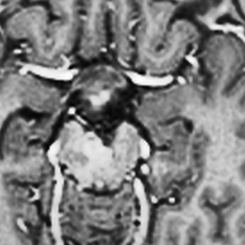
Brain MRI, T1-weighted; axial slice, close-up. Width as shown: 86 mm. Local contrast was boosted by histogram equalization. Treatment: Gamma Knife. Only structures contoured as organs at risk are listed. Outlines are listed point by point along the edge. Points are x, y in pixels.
- Brainstem: outline 66,121 78,121 82,125 89,134 84,142 85,149 101,166 110,156 108,147 116,130 125,123 137,126 144,137 141,156 128,171 121,187 109,189 101,180 92,189 76,183 69,165 57,155 58,129.